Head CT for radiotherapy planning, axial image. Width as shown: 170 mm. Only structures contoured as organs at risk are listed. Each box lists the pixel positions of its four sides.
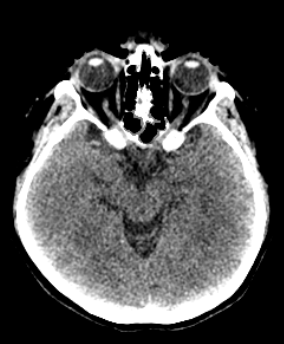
- Brainstem: box left=112, top=176, right=169, bottom=222.
- The left lens is at box left=184, top=59, right=198, bottom=67.
- The right eye is at box left=73, top=48, right=119, bottom=95.
- Right lens: box left=90, top=57, right=104, bottom=64.
- Left eye: box left=169, top=53, right=215, bottom=98.